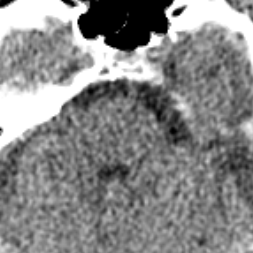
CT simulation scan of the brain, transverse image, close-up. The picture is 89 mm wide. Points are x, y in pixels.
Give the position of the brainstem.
(124, 127)